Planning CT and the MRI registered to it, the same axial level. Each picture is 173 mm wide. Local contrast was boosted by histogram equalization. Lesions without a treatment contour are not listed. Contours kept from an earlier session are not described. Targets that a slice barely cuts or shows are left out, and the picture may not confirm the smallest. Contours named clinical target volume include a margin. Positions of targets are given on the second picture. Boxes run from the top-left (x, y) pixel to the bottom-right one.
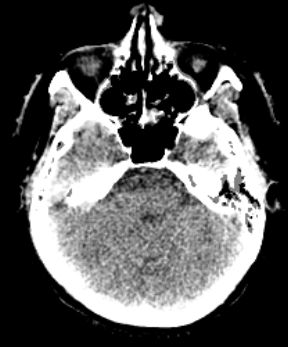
Brainstem: box (118, 173) to (177, 216).
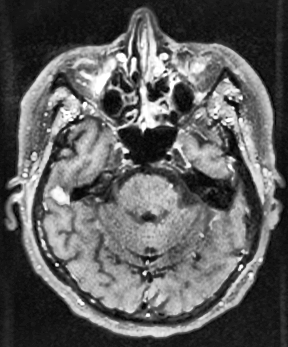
{"target": "metastasis in the right temporo-occipital region, 16 x 11 mm, box (47, 184) to (69, 204)"}